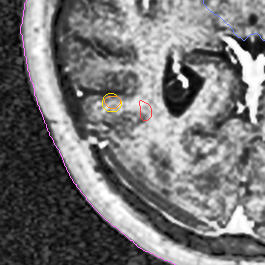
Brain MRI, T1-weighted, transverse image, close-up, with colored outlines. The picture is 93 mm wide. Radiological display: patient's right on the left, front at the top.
- Yellow: a prescription isodose surface of an earlier Gamma Knife session.
- Orange: the contour of a metastasis in the right temporal lobe, treated in an earlier session.
- Red: a prescription isodose surface of an earlier Gamma Knife session.
- Blue: the brainstem.
- Magenta: the external contour of the head.